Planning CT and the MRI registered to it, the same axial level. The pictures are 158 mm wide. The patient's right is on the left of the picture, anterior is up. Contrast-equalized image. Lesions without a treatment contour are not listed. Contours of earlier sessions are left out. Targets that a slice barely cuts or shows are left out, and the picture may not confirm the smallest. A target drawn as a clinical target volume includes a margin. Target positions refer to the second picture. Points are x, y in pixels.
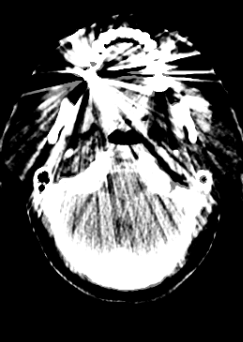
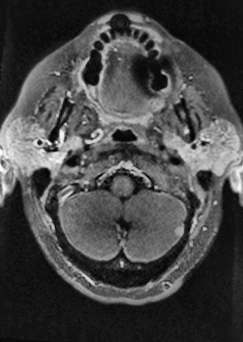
{"target": "metastasis in the left cerebellar hemisphere, 7 mm, (179, 230)"}